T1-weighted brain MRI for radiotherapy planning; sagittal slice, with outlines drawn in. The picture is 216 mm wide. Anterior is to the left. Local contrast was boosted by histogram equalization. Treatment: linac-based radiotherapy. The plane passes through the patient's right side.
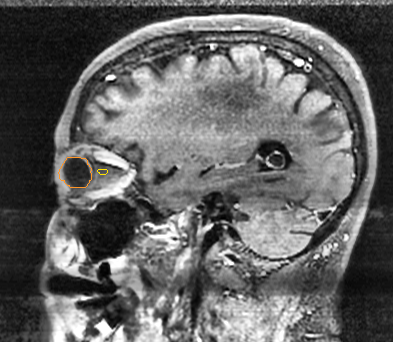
- Yellow: the right optic nerve.
- Orange: the right eye.